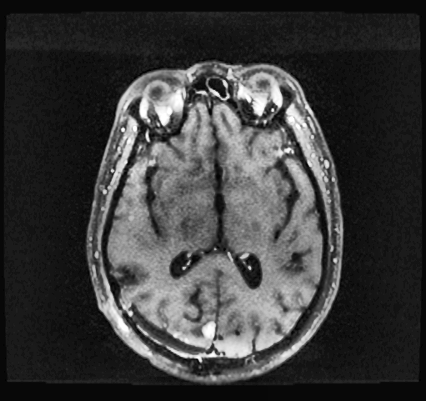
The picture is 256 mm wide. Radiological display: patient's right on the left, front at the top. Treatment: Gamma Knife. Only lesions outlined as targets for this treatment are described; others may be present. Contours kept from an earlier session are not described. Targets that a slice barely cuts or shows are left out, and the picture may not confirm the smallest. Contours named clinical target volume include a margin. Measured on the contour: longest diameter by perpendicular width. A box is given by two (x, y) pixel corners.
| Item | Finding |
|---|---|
| Study | T1-weighted MRI of the head, transverse image |
| Target 1 | metastasis in the right temporal lobe, 3 mm, box (129, 216)-(133, 220) |
| Target 2 | metastasis in the right parieto-occipital region, 11 x 8 mm, box (203, 322)-(215, 340) |
| Target 3 | metastasis in the left parieto-occipital region, 2 mm, box (255, 323)-(258, 325) |
| Right eye | box (146, 78)-(170, 102) |